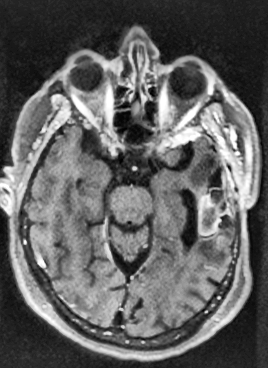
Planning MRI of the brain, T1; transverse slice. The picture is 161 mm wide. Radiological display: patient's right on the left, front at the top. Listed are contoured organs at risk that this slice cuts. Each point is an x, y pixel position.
Findings: Right eye: (86, 75). The left optic nerve is at (170, 120). Position of the right optic nerve: (117, 141). The brainstem is at (128, 204). The left eye is at (186, 81). The left lens is at (187, 69).